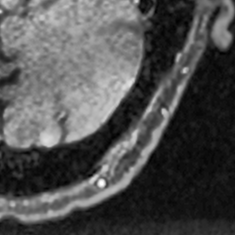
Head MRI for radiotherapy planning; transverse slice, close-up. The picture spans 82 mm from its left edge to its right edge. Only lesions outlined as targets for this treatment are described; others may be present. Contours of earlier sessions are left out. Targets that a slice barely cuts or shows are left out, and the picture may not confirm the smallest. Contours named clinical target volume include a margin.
- A metastasis of 5 mm lies in the left cerebellar hemisphere.